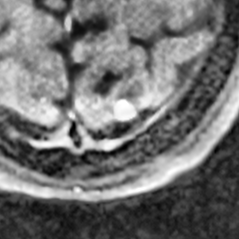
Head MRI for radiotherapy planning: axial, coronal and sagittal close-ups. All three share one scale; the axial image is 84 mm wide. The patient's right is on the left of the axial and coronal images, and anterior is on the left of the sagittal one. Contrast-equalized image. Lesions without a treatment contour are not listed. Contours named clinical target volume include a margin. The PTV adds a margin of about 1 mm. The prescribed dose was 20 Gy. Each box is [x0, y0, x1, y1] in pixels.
Axial: 8 mm across and 9 mm from front to back, box [114, 99, 137, 124].
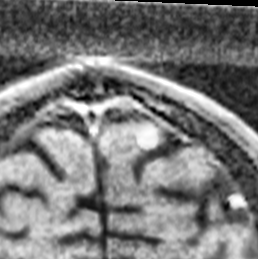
Coronal: 8 mm wide and 9 mm high, box [136, 128, 159, 154].
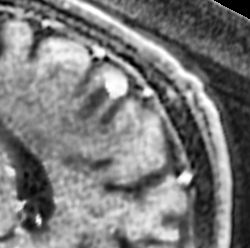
Sagittal: 9 mm from front to back and 9 mm high.
The metastasis in the left frontal lobe measures 8 mm from side to side, 9 mm from front to back and 10 mm in height, with a volume of 0.31 mL.